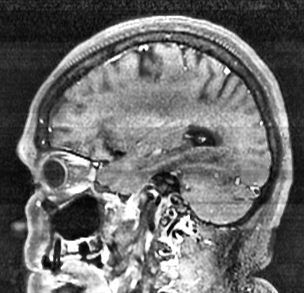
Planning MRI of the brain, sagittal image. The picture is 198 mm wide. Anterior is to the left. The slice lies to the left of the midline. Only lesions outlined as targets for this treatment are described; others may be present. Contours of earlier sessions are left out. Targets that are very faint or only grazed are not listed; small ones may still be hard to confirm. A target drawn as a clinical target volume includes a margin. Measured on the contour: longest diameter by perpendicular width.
- A metastasis of 4 mm lies in the left frontal lobe.